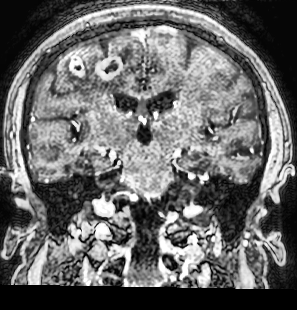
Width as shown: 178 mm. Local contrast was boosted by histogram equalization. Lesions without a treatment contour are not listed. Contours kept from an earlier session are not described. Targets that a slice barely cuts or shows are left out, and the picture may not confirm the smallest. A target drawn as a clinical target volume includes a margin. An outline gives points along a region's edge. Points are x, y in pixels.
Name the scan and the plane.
T1-weighted brain MRI for radiotherapy planning; coronal slice.
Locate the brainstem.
outline 123,138 180,141 179,151 171,159 180,181 159,191 157,208 143,199 138,188 114,176 122,163 108,143
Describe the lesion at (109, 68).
There is a metastasis in the right frontal lobe, 17 x 13 mm.
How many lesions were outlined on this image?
Two.